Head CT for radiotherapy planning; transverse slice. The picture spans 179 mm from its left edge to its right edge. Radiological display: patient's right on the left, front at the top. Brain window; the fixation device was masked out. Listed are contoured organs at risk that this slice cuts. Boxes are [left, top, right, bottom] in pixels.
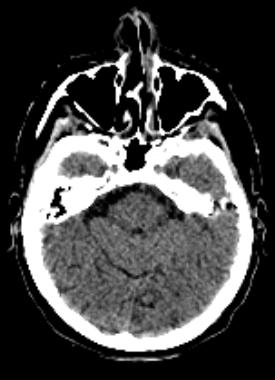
{"brainstem": "box [108, 190, 170, 230]"}